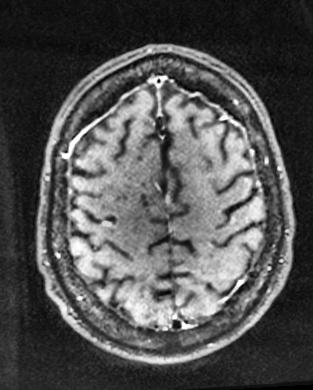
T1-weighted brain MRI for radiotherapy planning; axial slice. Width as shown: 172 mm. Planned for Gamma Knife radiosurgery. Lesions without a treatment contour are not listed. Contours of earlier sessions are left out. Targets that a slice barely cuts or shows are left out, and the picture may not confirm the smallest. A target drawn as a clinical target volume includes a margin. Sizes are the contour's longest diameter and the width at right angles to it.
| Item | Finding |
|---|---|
| Target | metastasis in the right precentral gyrus, 5 mm |